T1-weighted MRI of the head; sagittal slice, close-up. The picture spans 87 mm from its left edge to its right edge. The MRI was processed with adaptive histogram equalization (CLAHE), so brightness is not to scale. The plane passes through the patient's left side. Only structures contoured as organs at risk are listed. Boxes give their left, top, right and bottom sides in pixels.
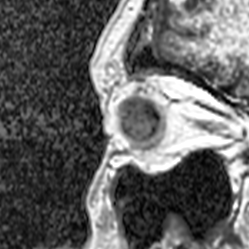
The left optic nerve is at box left=187, top=114, right=234, bottom=128. The left eye is at box left=105, top=90, right=164, bottom=148.